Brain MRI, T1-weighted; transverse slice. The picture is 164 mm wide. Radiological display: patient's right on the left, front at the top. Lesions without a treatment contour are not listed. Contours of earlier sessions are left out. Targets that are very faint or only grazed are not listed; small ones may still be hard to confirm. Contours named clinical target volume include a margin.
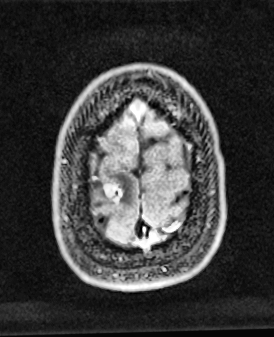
- In the right frontal lobe, a metastasis of 15 x 10 mm.